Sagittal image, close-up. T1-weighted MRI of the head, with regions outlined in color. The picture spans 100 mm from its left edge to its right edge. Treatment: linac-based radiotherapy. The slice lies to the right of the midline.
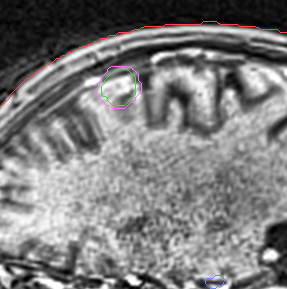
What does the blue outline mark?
The brainstem.
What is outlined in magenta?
The planning target volume (PTV).
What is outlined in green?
The gross tumor volume (GTV) of a metastasis in the right frontal lobe.
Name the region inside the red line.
The external contour of the head.